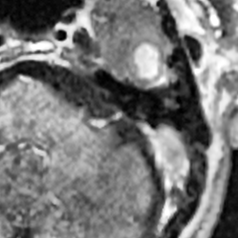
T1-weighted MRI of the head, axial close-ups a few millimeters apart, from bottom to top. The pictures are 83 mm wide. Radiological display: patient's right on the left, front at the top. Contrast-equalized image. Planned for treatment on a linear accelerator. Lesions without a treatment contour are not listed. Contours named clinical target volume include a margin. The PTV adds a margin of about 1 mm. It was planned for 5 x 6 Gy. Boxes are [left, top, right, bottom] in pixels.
Axial: 21 mm across and 46 mm from front to back, box [132, 40, 193, 171].
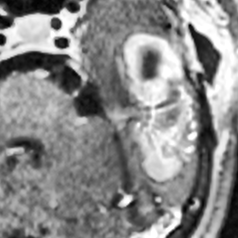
Axial: 31 mm across and 57 mm from front to back, box [118, 24, 207, 187].
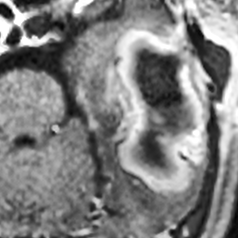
Axial: 38 mm across and 61 mm from front to back, box [107, 24, 216, 198].
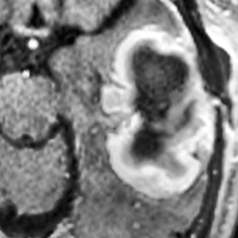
Axial: 43 mm across and 61 mm from front to back.
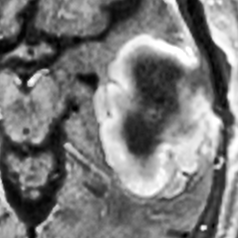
Axial: 44 mm across and 56 mm from front to back, box [95, 38, 221, 198].
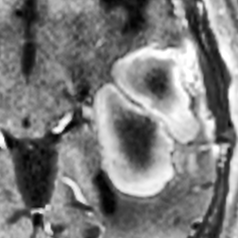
Axial: 42 mm across and 54 mm from front to back, box [95, 40, 216, 196].
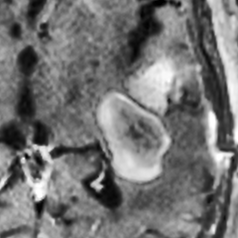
Axial: 25 mm across and 38 mm from front to back, box [102, 68, 175, 178].
The clinical target volume in the left temporal lobe measures 44 mm from side to side, 64 mm from front to back and 45 mm in height, with a volume of 58.7 mL. It lies 5 mm from the brainstem.